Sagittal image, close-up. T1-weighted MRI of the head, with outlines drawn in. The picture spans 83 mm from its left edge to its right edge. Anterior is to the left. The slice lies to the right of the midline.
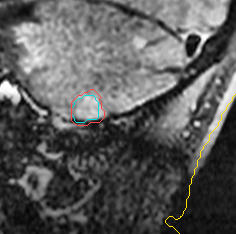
- Cyan: the gross tumor volume (GTV) of a metastasis in the right cerebellar hemisphere.
- Red: the planning target volume (PTV).
- Yellow: the external contour of the head.